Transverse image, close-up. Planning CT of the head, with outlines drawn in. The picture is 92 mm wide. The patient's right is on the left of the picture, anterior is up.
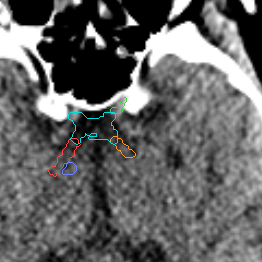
- Green: the left optic nerve.
- Blue: the brainstem.
- Orange: the left optic tract.
- Red: the right optic tract.
- Cyan: the optic chiasm.